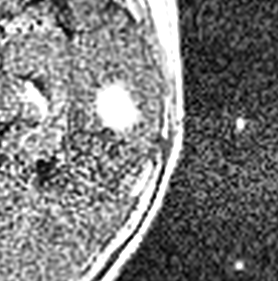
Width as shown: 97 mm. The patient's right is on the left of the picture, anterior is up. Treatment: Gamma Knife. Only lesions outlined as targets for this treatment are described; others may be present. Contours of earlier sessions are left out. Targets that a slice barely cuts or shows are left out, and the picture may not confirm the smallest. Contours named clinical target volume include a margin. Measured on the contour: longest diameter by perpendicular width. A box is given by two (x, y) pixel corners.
{"study": "Brain MRI, T1-weighted; transverse slice, close-up", "target": "metastasis on the left, 20 x 16 mm, box (93, 79)-(142, 134)"}